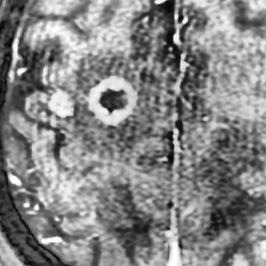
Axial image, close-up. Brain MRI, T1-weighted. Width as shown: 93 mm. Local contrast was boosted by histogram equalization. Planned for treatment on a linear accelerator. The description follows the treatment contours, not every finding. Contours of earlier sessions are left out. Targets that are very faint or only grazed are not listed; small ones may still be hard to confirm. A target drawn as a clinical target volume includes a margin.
In the right frontal lobe, a metastasis of 9 x 7 mm. In the right frontal lobe, a metastasis of 17 mm.